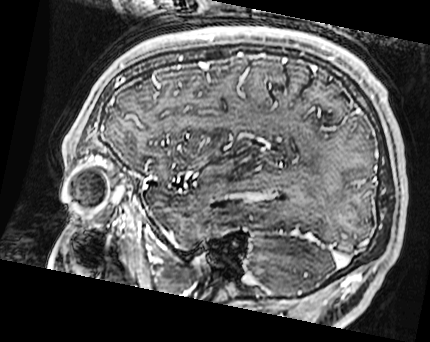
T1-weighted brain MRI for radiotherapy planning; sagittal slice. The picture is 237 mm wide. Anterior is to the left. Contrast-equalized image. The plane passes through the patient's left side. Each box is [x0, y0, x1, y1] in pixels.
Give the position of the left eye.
box [69, 169, 111, 206]